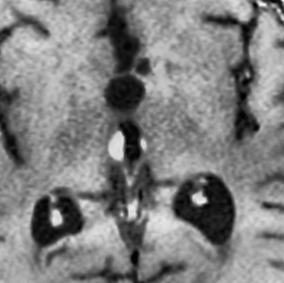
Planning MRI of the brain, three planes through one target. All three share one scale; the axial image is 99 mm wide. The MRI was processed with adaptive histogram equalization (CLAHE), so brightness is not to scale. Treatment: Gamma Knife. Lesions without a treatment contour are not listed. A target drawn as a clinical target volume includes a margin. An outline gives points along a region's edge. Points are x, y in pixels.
Axial: 6 mm across and 10 mm from front to back, outline (116, 130) (125, 131) (125, 152) (120, 159) (115, 158) (108, 148) (110, 136).
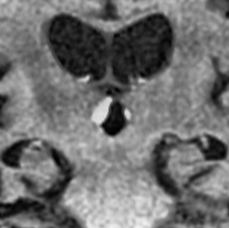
Coronal: 8 mm wide and 10 mm high (largest piece), outline (102, 102) (113, 102) (114, 106) (102, 125) (105, 130) (98, 130) (92, 114); outline (105, 98) (112, 98) (112, 100) (105, 100).
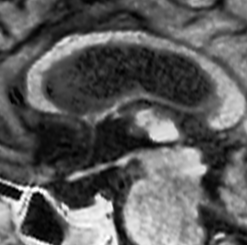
Sagittal: 14 mm from front to back and 10 mm high (largest piece), outline (134, 117) (144, 117) (144, 119) (143, 120) (135, 120); outline (144, 109) (149, 109) (150, 112) (144, 115) (136, 115) (137, 111) (142, 111); outline (139, 121) (166, 121) (173, 126) (178, 137) (169, 143) (158, 143) (158, 145) (165, 148) (157, 150) (155, 149) (156, 142) (148, 137) (146, 125) (138, 124).
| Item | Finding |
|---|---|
| Target | tumor in or next to the ventricles, 8 x 16 x 14 mm, 0.35 mL |